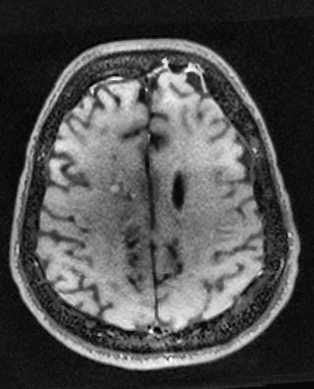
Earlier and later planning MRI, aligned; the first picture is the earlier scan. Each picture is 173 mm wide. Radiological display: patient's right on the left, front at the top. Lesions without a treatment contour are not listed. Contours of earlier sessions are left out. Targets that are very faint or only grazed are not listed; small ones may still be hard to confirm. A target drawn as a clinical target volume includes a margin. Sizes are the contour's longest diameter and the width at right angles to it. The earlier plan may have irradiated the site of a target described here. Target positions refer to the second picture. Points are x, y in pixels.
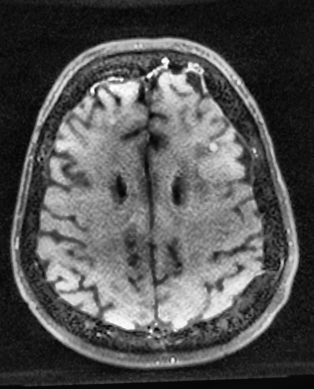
- On the later scan a metastasis in the right frontal lobe was outlined as a new target, 4 mm, position (112, 123); the earlier plan had no target here.
- New target on the later scan: a metastasis in the left frontal lobe, 3 mm, position (213, 148). The earlier plan had no target at this site.